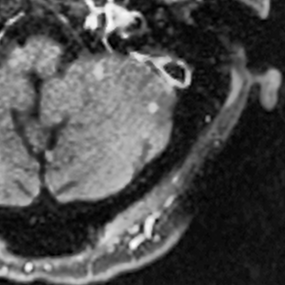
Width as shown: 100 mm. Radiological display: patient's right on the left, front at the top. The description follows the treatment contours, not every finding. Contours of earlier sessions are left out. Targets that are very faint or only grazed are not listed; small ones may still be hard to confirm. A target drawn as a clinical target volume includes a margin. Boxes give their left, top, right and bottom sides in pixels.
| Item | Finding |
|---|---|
| Study | Axial image, close-up. Planning MRI of the brain |
| Target 1 | metastasis in the left cerebellar hemisphere, 3 mm, box left=95, top=68, right=104, bottom=76 |
| Target 2 | metastasis in the left cerebellar hemisphere, 4 mm, box left=149, top=102, right=158, bottom=112 |